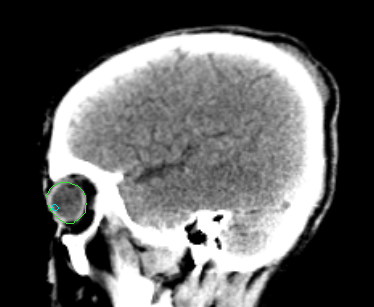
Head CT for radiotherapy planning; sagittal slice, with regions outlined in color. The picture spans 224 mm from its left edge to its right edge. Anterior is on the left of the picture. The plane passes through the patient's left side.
- Green: the left eye.
- Cyan: the left lens.